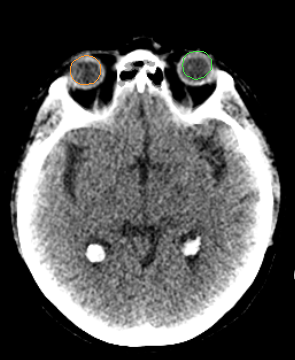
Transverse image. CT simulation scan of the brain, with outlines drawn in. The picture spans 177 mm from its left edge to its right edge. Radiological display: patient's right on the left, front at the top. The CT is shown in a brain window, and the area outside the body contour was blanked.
- Green: the left eye.
- Orange: the right eye.